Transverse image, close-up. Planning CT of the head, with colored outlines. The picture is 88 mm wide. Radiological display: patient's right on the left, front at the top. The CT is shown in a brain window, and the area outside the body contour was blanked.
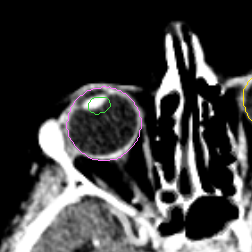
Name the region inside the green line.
The right lens.
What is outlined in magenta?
The right eye.
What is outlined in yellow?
The left eye.